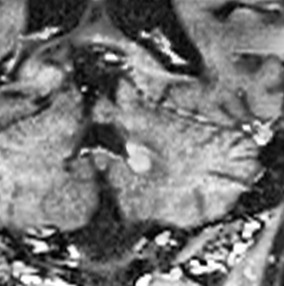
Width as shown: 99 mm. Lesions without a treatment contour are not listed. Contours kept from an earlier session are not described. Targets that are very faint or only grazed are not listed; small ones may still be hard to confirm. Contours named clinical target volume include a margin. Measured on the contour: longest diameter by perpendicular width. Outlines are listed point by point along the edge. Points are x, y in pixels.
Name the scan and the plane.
T1-weighted MRI of the head; coronal slice, close-up.
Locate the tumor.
There is a tumor in the left cerebellar hemisphere, 20 x 9 mm, at outline 125,141 130,141 135,149 140,149 143,155 151,160 153,168 146,171 134,171 120,156 104,154 99,150 100,147 110,147 118,151 112,146 121,145.